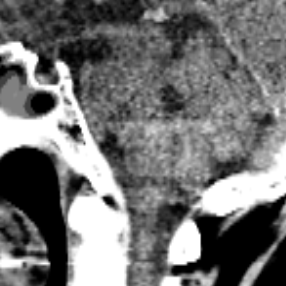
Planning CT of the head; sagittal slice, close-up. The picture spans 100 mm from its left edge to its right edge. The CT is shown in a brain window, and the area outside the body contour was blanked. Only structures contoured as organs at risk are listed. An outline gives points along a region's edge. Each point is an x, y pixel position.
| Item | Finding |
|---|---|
| Brainstem | outline 111,25 157,27 173,45 158,75 156,97 168,152 165,191 138,187 95,104 89,75 112,52 98,31 |